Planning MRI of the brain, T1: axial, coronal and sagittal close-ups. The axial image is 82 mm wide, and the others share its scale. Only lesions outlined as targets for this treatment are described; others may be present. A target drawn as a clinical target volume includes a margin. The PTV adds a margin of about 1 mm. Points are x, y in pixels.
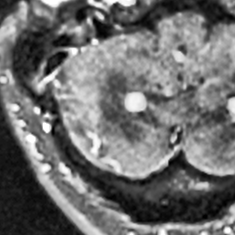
Axial: 8 mm across and 8 mm from front to back, (136, 101).
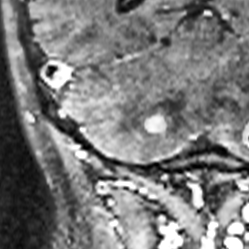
Coronal: 8 mm wide and 7 mm high, (157, 123).
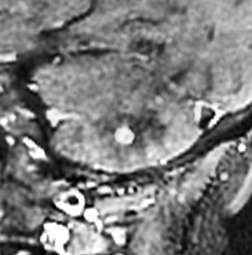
Sagittal: 8 mm from front to back and 7 mm high, (123, 133).
Target: a metastasis in the right cerebellar hemisphere, 8 x 8 x 7 mm (transverse, anteroposterior, craniocaudal), 0.22 mL.